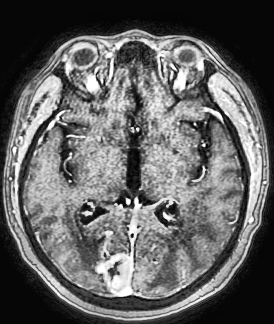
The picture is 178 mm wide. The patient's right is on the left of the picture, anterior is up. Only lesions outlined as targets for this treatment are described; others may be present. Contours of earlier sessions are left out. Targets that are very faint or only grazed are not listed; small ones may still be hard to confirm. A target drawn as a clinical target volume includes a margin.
T1-weighted MRI of the head; transverse slice. A metastasis in the right parieto-occipital region measures 30 x 26 mm.